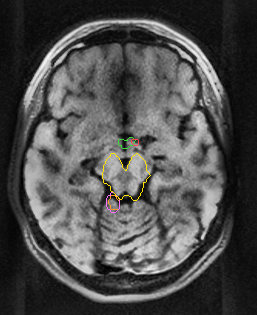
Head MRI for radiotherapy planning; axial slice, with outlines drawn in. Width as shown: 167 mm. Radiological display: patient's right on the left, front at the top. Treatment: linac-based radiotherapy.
- Orange: the gross tumor volume (GTV) of a metastasis in the cerebellum.
- Magenta: the planning target volume (PTV).
- Yellow: the brainstem.
- Green: the optic chiasm.
- Red: the left optic tract.